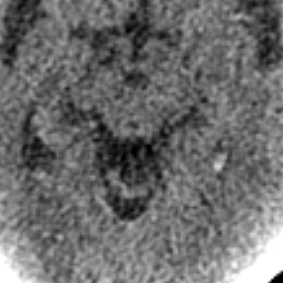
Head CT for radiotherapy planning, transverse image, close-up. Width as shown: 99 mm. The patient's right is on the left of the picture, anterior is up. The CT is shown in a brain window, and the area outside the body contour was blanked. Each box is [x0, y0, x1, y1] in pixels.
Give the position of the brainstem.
box [59, 56, 214, 137]